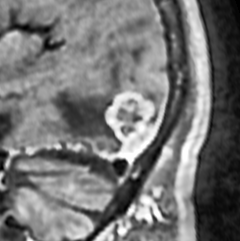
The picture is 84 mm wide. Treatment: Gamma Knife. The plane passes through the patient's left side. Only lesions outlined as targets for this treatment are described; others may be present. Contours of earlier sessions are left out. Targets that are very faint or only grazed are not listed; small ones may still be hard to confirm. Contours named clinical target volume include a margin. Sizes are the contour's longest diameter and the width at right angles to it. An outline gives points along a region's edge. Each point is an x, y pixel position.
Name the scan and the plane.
Brain MRI, T1-weighted, sagittal image, close-up.
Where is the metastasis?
There is a metastasis on the left, 20 mm, at outline 121,94 141,94 153,104 157,116 153,139 123,147 108,120 109,108.